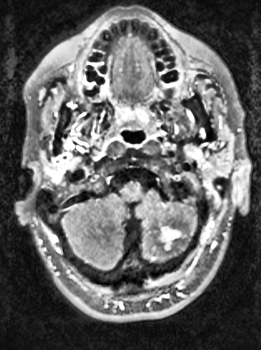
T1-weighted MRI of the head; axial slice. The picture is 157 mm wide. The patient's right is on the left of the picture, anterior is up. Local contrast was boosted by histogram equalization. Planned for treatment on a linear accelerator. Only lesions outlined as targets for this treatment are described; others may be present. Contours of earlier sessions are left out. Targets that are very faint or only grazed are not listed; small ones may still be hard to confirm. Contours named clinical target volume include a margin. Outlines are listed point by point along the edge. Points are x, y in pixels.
- A metastasis in the left cerebellar hemisphere, 18 x 15 mm: outline 166,223 170,223 173,227 179,228 183,231 182,237 175,243 171,252 165,251 163,245 159,241 159,233 162,226.